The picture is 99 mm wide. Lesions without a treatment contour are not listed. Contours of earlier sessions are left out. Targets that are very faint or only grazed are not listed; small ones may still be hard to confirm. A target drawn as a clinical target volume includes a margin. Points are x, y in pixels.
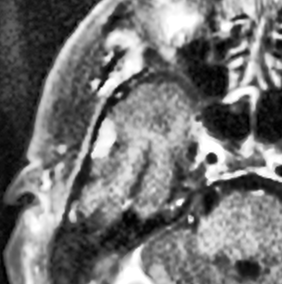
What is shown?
T1-weighted brain MRI for radiotherapy planning, axial image, close-up.
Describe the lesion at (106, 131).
A metastasis in the right temporal lobe measures 14 x 7 mm.